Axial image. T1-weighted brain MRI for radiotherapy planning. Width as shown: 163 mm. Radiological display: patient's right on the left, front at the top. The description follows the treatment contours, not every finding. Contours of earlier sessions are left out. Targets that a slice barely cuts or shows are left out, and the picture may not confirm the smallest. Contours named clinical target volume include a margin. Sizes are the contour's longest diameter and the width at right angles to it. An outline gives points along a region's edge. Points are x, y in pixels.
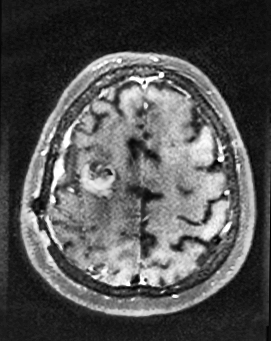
Findings: A surgical cavity in the right frontal region, 43 x 17 mm: outline 75,122 80,124 82,176 74,189 57,191 55,189 57,161 62,153 72,124; outline 90,162 108,164 117,170 119,177 112,188 112,194 96,194 85,187 85,165.
Impression: Resection cavity in the right frontal region.